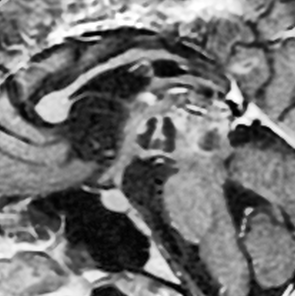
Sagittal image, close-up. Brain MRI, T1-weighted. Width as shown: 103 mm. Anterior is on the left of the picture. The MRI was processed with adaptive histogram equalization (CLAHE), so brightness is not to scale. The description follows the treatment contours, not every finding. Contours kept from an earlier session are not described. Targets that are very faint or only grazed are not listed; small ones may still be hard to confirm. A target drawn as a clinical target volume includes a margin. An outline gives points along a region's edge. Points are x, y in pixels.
A tumor, 37 x 24 mm: outline (195, 88) (207, 101) (225, 101) (235, 115) (217, 153) (143, 156) (133, 147) (141, 120) (154, 111) (191, 107).